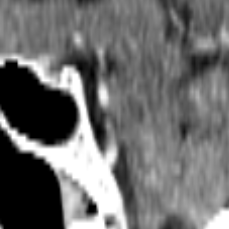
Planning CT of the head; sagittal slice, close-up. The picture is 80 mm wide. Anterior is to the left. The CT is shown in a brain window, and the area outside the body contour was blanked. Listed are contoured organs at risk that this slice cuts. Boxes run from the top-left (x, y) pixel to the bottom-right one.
- The brainstem is at box (100, 37) to (183, 221).